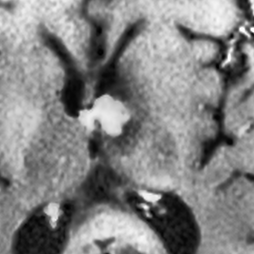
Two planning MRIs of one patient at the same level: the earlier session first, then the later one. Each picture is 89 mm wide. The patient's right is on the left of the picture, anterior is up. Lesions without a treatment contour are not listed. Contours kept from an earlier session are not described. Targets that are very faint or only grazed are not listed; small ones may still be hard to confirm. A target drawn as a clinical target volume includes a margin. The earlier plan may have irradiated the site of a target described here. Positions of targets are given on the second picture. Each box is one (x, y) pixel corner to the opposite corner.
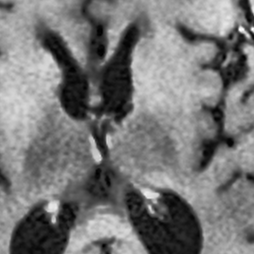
Findings: On the later scan a tumor in or next to the ventricles was outlined as a new target, 5 mm, position box (105, 130) to (112, 144); the earlier plan had no target here.